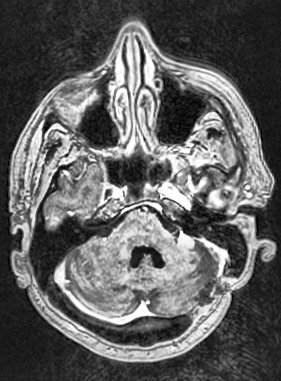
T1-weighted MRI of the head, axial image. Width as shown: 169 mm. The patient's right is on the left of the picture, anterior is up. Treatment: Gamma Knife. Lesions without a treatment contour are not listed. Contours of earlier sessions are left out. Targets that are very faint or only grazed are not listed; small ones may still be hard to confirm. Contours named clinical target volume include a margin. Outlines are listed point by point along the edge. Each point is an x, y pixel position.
There is a metastasis in the left cerebellar hemisphere, 12 x 10 mm, at outline 180,232 192,238 195,242 194,248 180,248 177,246.